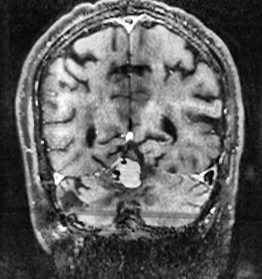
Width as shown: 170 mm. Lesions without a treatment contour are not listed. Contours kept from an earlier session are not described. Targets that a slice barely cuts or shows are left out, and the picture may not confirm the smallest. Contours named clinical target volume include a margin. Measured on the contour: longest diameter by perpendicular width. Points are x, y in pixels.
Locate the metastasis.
There is a metastasis in the cerebellum, 19 x 18 mm, at (128, 170).
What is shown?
T1-weighted MRI of the head; coronal slice.